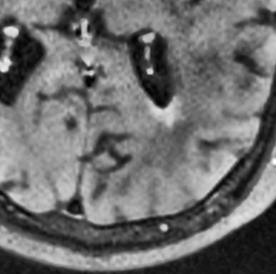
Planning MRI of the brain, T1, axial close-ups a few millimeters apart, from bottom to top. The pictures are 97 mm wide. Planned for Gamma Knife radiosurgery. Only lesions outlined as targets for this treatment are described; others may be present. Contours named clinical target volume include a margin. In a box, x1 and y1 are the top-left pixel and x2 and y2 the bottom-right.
Axial: 16 mm across and 13 mm from front to back, box x1=144 y1=95 x2=189 y2=132.
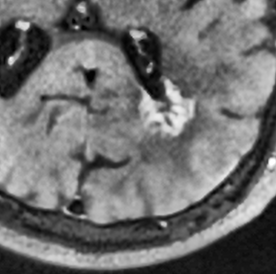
Axial: 20 mm across and 23 mm from front to back.
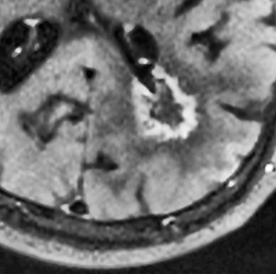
Axial: 25 mm across and 27 mm from front to back, box x1=132 y1=66 x2=202 y2=143.
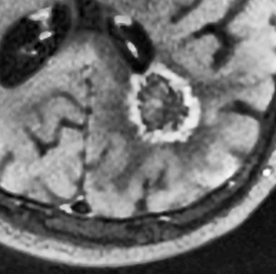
Axial: 27 mm across and 29 mm from front to back, box x1=126 y1=64 x2=202 y2=146.
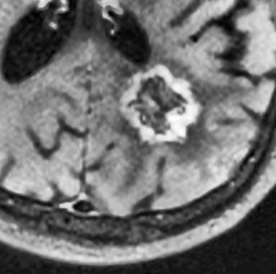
Axial: 27 mm across and 27 mm from front to back.
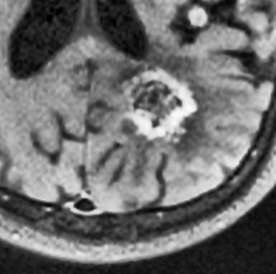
Axial: 25 mm across and 25 mm from front to back, box x1=124 y1=69 x2=196 y2=141.
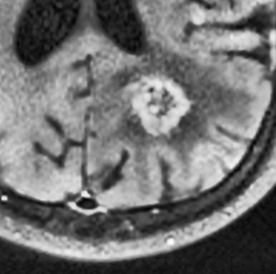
Axial: 22 mm across and 21 mm from front to back.
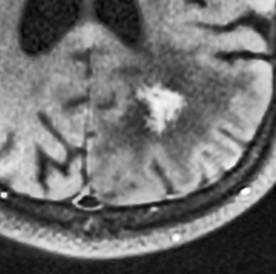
Axial: 12 mm across and 13 mm from front to back, box x1=145 y1=92 x2=180 y2=128.
- The metastasis in the left periventricular region measures 27 mm from side to side, 29 mm from front to back and 25 mm in height, with a volume of 8.5 mL.